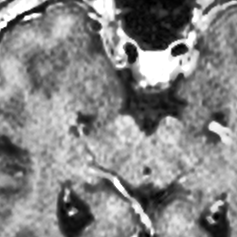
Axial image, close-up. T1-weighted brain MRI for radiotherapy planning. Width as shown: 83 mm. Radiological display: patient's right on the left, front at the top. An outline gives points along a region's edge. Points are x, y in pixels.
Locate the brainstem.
outline (121, 113) (133, 114) (150, 135) (160, 118) (176, 115) (199, 140) (213, 142) (214, 152) (203, 167) (163, 186) (132, 186) (78, 149) (85, 132)